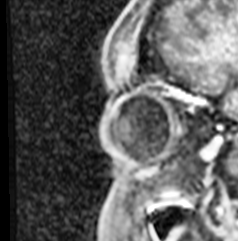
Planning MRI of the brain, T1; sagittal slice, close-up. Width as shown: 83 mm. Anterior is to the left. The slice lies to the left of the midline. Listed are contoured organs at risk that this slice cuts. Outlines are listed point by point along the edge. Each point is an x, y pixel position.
Position of the left lens: outline (120, 115) (130, 116) (130, 126) (125, 135) (119, 135) (116, 130). The left eye is at outline (128, 90) (155, 90) (179, 115) (177, 143) (148, 166) (126, 163) (104, 141) (104, 113).